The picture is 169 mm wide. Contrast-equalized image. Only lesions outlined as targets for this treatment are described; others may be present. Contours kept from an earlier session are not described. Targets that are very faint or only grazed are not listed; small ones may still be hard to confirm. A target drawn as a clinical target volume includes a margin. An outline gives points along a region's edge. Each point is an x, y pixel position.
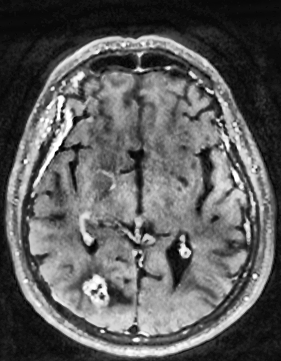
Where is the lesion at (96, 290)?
A metastasis in the right parieto-occipital region measures 18 x 15 mm.
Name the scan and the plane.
T1-weighted MRI of the head; axial slice.
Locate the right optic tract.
outline 117,180 120,180 120,182 117,185 111,188 108,192 107,198 104,204 105,207 101,206 100,204 102,199 104,198 104,192 106,188 111,183
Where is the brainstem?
outline 119,184 126,184 140,197 141,202 141,197 149,195 153,186 160,188 167,193 172,212 167,216 151,209 150,221 138,219 125,223 122,218 112,220 107,215 105,201 108,192